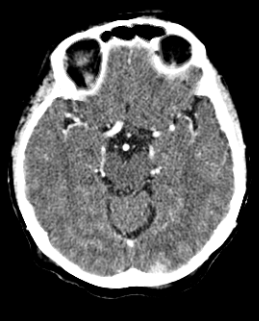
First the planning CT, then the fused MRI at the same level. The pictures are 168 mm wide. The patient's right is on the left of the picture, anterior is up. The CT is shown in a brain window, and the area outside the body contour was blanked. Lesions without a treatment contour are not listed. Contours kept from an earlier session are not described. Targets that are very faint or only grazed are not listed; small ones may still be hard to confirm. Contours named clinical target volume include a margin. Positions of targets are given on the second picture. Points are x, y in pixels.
Position of the brainstem: (130, 175).
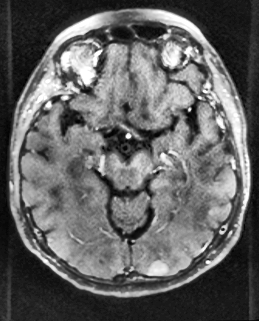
- A metastasis in the left temporal lobe, 4 mm: (210, 213).